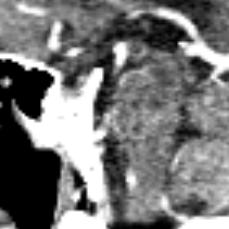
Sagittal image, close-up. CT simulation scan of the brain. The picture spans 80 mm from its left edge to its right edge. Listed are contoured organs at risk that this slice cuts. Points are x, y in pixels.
- The brainstem is at (142, 117).
- Position of the optic chiasm: (68, 67).